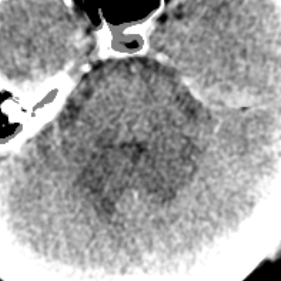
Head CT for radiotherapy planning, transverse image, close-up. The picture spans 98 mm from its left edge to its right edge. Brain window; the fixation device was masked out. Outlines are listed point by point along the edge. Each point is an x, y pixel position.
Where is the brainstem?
outline 128,69 170,81 184,109 181,127 158,143 95,147 80,134 80,107 106,75